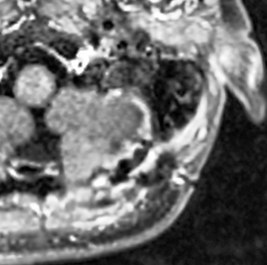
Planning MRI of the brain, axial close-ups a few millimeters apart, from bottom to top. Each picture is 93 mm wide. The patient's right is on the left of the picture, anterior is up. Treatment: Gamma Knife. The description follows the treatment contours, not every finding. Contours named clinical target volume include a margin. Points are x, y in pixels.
Axial: 21 mm across and 14 mm from front to back, (135, 150).
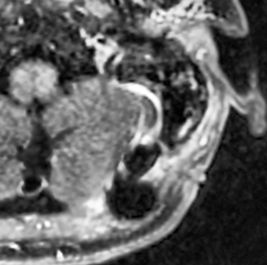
Axial: 23 mm across and 24 mm from front to back, (139, 155).
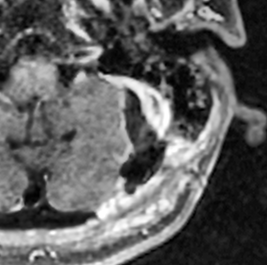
Axial: 24 mm across and 48 mm from front to back, (141, 161).
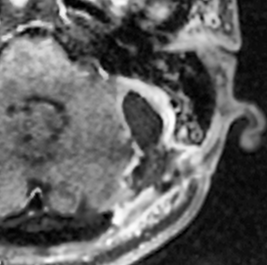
Axial: 22 mm across and 45 mm from front to back, (150, 127).
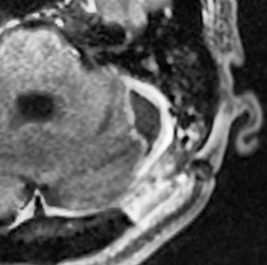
Axial: 19 mm across and 43 mm from front to back, (148, 110).
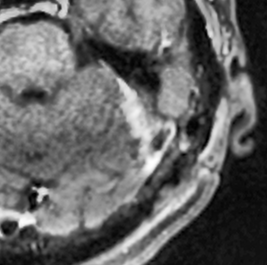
Axial: 16 mm across and 16 mm from front to back.
Target: a resection cavity in the left cerebellar hemisphere, 31 x 50 x 38 mm (transverse, anteroposterior, craniocaudal), 15.1 mL.